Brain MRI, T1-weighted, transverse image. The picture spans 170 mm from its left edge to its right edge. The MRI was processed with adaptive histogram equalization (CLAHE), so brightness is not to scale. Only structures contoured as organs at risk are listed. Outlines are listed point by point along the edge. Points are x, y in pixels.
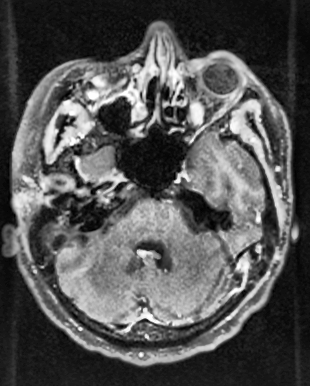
Position of the left eye: outline (211, 53) (230, 56) (243, 73) (241, 91) (224, 104) (203, 101) (192, 86) (194, 66). Left lens: outline (215, 62) (225, 62) (226, 66) (222, 68) (212, 67). Position of the brainstem: outline (142, 199) (167, 199) (180, 208) (184, 228) (175, 242) (124, 244) (119, 223) (133, 203).